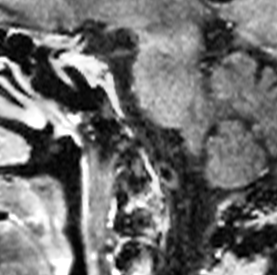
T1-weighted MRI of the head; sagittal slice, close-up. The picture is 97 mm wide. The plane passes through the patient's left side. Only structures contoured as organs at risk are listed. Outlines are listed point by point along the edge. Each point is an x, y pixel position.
The left optic nerve is at outline 55,34 62,34 68,39 62,42 52,42 51,37.